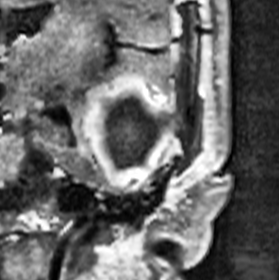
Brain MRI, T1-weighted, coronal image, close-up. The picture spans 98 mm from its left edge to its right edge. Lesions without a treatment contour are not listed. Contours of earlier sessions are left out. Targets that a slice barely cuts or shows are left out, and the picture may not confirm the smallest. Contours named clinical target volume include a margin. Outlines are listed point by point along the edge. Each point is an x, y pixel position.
- A clinical target volume in the left temporal lobe, 41 x 39 mm: outline (119, 79) (169, 90) (187, 115) (180, 158) (143, 193) (110, 191) (79, 150) (82, 102).